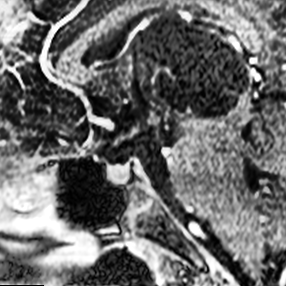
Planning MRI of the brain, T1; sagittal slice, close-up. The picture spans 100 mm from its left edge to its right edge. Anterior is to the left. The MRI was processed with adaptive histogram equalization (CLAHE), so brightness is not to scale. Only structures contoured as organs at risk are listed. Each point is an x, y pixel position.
- The optic chiasm is at (117, 139).